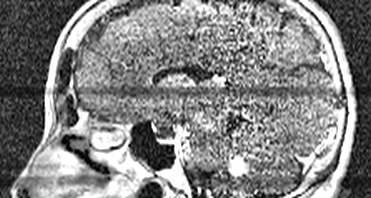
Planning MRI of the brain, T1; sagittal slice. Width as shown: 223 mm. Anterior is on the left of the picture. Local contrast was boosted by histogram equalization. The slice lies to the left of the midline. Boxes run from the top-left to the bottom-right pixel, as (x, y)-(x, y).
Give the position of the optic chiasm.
box (162, 119)-(178, 124)
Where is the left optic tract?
box (177, 117)-(184, 119)